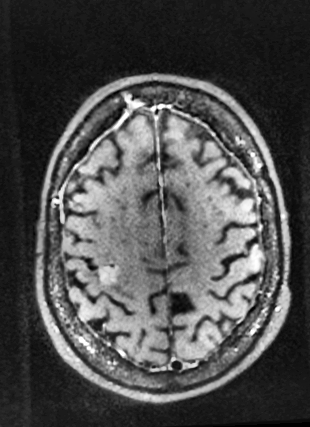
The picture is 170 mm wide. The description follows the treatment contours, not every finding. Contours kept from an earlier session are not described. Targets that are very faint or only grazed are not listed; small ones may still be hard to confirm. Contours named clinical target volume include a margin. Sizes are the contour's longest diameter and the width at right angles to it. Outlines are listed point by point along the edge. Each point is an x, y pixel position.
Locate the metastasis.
A metastasis in the right precentral gyrus, 14 x 13 mm: outline (99, 267) (109, 267) (111, 269) (118, 267) (117, 276) (115, 277) (116, 284) (108, 286) (103, 289) (98, 284).
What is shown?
Brain MRI, T1-weighted; transverse slice.